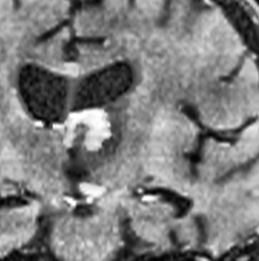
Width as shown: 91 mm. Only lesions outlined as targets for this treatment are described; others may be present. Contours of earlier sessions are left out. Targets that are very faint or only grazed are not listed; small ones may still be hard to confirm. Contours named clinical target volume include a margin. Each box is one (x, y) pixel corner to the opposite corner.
T1-weighted brain MRI for radiotherapy planning; coronal slice, close-up. A tumor in or next to the ventricles measures 19 x 15 mm; position: box (65, 107) to (111, 151). A tumor on the left measures 9 x 6 mm; position: box (77, 182) to (102, 199).